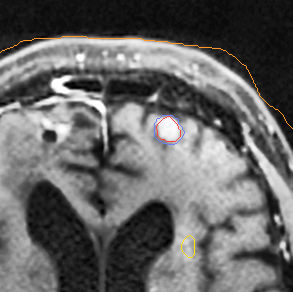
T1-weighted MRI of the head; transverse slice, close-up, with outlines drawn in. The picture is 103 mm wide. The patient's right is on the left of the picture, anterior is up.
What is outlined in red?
The gross tumor volume (GTV) of a metastasis in the left frontal lobe.
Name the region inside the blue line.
The planning target volume (PTV).
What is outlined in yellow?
The planning target volume (PTV).
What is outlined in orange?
The external contour of the head.